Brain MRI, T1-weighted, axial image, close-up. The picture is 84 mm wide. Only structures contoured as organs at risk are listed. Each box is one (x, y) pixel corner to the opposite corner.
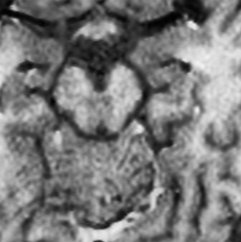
- Position of the right optic tract: box (67, 28) to (82, 40).
- The optic chiasm appears in 2 pieces: box (73, 25) to (85, 36); box (102, 21) to (124, 36).
- Brainstem: box (53, 63) to (142, 137).